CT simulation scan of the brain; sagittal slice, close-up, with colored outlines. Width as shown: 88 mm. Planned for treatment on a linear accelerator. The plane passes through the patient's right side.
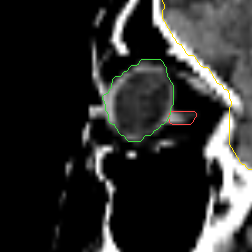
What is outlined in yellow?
The brain.
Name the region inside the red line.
The right optic nerve.
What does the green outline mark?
The right eye.